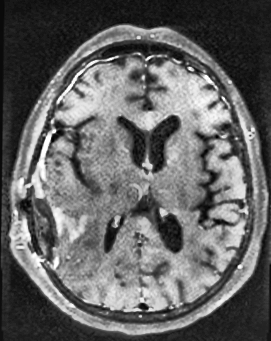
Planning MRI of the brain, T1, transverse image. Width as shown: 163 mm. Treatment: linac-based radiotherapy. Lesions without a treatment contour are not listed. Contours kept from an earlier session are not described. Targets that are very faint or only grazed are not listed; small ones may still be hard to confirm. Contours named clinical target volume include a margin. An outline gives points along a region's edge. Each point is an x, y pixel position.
- A resection cavity in the right temporal region, 61 x 40 mm: outline 37,169 60,206 75,214 82,214 84,211 95,211 97,214 95,223 67,245 62,257 64,263 56,269 42,257 32,226 32,179.